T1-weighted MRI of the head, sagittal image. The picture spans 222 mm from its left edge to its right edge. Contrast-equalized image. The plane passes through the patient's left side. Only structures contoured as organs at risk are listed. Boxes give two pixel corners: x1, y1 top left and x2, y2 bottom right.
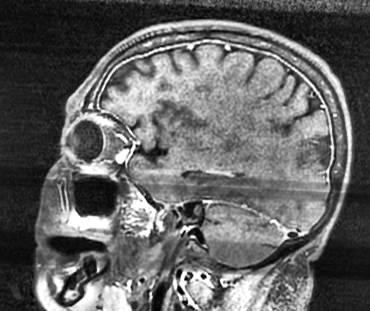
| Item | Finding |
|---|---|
| Left lens | box x1=70 y1=131 x2=77 y2=143 |
| Left eye | box x1=62 y1=120 x2=108 y2=165 |